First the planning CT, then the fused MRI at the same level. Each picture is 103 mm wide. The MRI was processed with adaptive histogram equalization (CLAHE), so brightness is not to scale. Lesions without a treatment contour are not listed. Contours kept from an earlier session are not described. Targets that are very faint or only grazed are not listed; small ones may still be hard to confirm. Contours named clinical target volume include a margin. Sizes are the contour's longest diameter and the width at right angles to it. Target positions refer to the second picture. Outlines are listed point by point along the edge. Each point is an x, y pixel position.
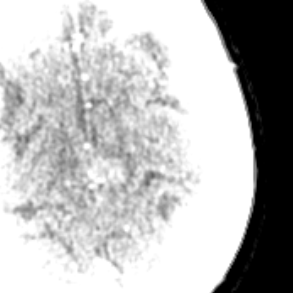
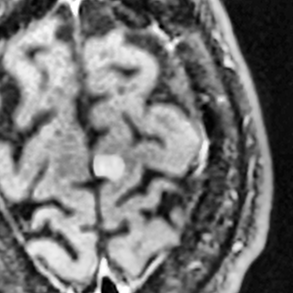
A metastasis in the left frontoparietal region, 12 x 10 mm: outline 98,155 118,155 127,166 125,175 119,181 108,177 98,179 94,175 94,159.